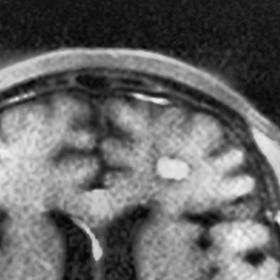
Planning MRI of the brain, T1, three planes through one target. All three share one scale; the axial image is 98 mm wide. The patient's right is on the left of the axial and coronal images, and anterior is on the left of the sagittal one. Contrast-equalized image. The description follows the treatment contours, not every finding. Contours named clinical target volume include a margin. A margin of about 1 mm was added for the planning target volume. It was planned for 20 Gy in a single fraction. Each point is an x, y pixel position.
Axial: 11 mm across and 8 mm from front to back, (166, 167).
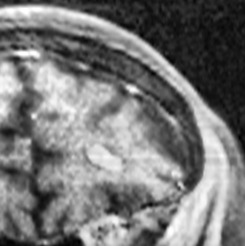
Coronal: 13 mm wide and 10 mm high, (99, 156).
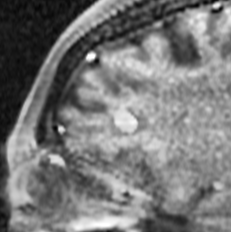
Sagittal: 8 mm from front to back and 8 mm high, (125, 122).
Target: a metastasis in the left frontal lobe, 14 x 9 x 10 mm (transverse, anteroposterior, craniocaudal), 0.42 mL.